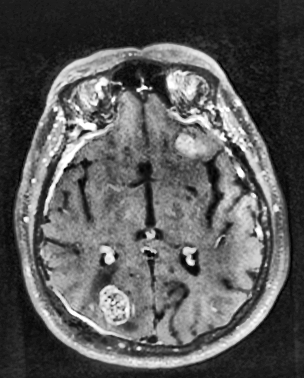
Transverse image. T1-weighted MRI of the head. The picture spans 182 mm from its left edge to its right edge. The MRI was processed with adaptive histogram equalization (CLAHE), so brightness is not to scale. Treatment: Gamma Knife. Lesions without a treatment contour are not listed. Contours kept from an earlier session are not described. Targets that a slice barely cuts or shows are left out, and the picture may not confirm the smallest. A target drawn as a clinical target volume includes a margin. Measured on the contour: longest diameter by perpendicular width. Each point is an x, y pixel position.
- A metastasis in the right parieto-occipital region, 25 x 18 mm: (114, 304).